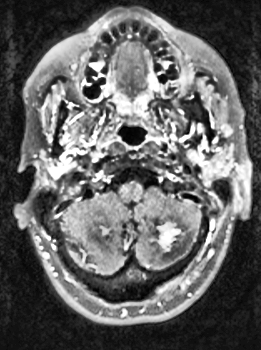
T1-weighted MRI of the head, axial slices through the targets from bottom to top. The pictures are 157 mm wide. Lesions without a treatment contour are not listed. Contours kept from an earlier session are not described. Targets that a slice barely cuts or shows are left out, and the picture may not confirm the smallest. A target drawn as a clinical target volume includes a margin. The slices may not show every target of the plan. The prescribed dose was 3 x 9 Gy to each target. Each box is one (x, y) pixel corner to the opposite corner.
A metastasis in the right cerebellar hemisphere measures 7 x 6 mm; position: box (101, 224) to (109, 235). A metastasis in the left cerebellar hemisphere measures 18 x 14 mm; position: box (159, 219) to (183, 249).
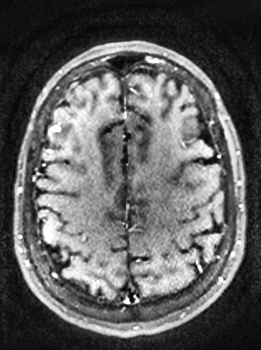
A metastasis in the right frontal lobe measures 5 mm; position: box (52, 129) to (60, 133).
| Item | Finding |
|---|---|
| Targets | 3, 1.6 mL in all |
| Largest | metastasis in the left cerebellar hemisphere, 1.4 mL |